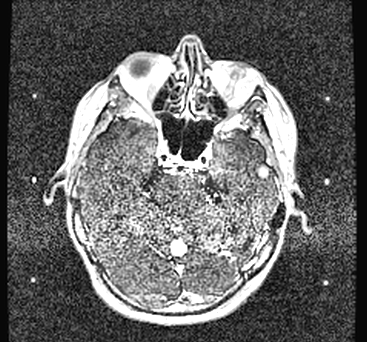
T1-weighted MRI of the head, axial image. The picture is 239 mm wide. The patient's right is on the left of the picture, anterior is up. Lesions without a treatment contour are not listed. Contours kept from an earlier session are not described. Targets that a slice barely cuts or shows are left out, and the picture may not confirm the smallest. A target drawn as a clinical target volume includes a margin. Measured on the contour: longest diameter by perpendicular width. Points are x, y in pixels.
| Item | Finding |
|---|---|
| Target 1 | metastasis, 14 mm, (177, 248) |
| Target 2 | metastasis, 6 x 4 mm, (178, 229) |
| Target 3 | metastasis on the left, 10 x 9 mm, (263, 171) |
| Brainstem | (183, 193) |
| Right eye | (140, 66) |